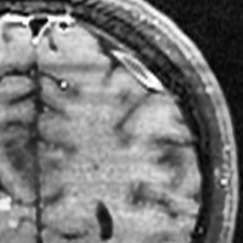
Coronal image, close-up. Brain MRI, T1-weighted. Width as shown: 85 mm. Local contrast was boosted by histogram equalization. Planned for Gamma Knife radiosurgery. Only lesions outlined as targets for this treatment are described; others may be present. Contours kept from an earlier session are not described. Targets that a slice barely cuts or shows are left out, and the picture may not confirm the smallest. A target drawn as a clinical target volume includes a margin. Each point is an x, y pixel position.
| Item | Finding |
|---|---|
| Target 1 | metastasis in the right parieto-occipital region, 3 mm, (12, 224) |
| Target 2 | metastasis in the left parietal lobe, 3 mm, (135, 147) |